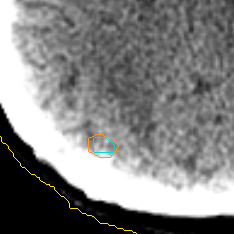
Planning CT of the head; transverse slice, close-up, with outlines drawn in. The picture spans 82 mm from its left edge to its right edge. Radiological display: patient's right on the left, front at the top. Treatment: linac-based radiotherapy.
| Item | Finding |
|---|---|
| Cyan | the gross tumor volume (GTV) of a metastasis in the right parietal lobe |
| Orange | the planning target volume (PTV) |
| Yellow | the external contour of the head |